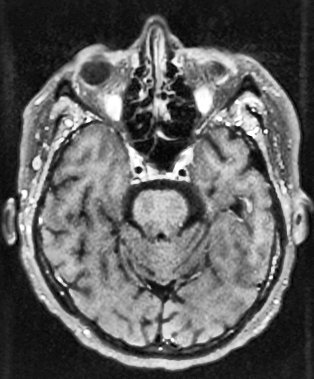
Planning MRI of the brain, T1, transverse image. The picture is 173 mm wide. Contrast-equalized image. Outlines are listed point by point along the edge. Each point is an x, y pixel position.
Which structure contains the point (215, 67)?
The left eye.
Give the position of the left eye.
outline 213,52 231,62 231,74 222,83 210,83 201,74 201,62
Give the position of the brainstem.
outline 147,187 177,189 186,198 186,220 170,239 161,232 148,239 133,218 133,201